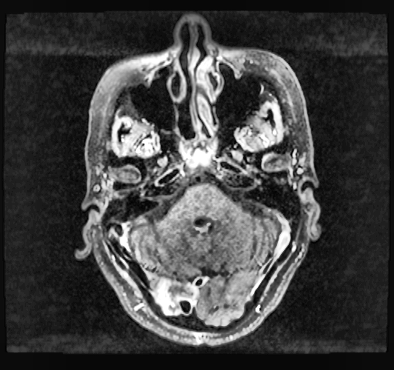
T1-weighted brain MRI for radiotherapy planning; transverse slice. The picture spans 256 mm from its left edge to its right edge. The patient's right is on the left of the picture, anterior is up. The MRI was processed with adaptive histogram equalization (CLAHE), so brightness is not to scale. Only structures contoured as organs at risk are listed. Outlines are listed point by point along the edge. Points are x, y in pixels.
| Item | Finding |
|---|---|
| Brainstem | outline (204, 184) (213, 184) (222, 191) (221, 216) (185, 220) (179, 205) (182, 195) (190, 186) |